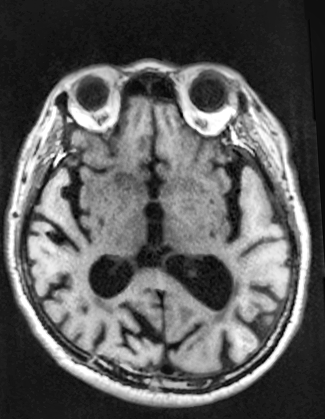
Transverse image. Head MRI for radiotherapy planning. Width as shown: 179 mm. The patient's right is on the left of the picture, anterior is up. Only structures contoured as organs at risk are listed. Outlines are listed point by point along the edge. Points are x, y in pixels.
{"right eye": "outline (90, 76) (104, 80) (110, 89) (108, 103) (98, 111) (87, 111) (76, 100) (76, 87)", "left eye": "outline (202, 72) (216, 72) (228, 81) (228, 102) (213, 113) (200, 111) (189, 98) (190, 81)"}